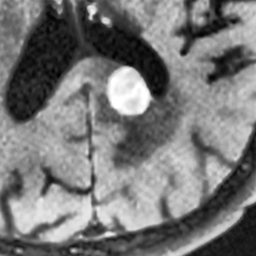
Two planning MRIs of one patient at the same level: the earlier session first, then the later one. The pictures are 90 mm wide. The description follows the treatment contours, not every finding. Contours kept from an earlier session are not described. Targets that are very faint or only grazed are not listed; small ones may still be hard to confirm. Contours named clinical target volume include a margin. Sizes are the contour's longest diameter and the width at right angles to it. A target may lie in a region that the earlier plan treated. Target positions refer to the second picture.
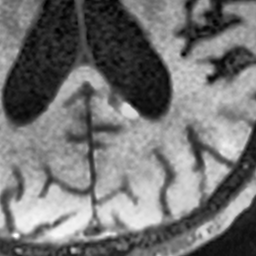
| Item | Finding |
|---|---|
| Target 1 | outlined again, in the left parietal lobe, 7 x 5 mm; 2.3 mL earlier, 0.13 mL now |